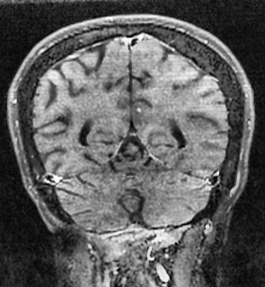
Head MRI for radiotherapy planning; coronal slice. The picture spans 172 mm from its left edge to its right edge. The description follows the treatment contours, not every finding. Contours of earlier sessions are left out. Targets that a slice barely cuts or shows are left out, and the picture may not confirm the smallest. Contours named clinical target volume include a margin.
{"target": "metastasis in the left parietal lobe, 4 mm"}